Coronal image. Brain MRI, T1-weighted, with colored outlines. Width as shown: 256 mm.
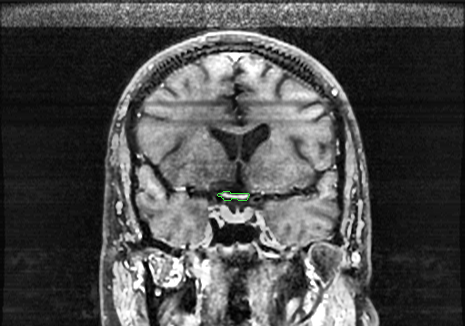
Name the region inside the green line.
The optic chiasm.